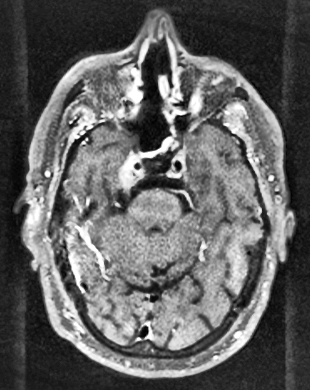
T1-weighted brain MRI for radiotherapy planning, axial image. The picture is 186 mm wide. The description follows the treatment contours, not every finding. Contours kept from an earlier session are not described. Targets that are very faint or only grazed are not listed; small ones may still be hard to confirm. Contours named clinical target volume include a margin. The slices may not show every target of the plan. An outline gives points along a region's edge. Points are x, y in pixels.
A tumor at the right skull base measures 21 x 16 mm; position: outline (130, 155) (136, 155) (139, 158) (139, 161) (135, 165) (135, 167) (139, 171) (144, 173) (145, 177) (136, 185) (130, 188) (125, 188) (120, 184) (119, 173) (124, 162).
{"targets": "1", "target": "tumor at the right skull base, 20 x 23 x 26 mm, 3.5 mL"}